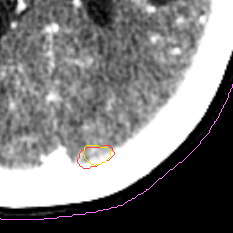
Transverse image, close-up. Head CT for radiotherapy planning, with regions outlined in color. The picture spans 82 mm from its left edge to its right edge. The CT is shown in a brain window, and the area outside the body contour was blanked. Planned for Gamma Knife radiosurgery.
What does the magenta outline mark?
The external contour of the head.
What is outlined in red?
The gross tumor volume (GTV) of a metastasis in the left occipital lobe.
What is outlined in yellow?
The gross tumor volume (GTV) of a metastasis in the left occipital lobe.